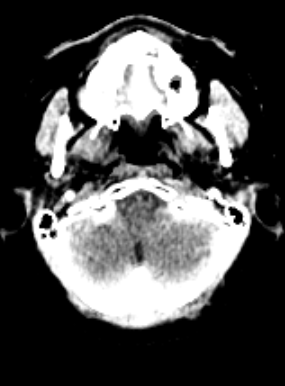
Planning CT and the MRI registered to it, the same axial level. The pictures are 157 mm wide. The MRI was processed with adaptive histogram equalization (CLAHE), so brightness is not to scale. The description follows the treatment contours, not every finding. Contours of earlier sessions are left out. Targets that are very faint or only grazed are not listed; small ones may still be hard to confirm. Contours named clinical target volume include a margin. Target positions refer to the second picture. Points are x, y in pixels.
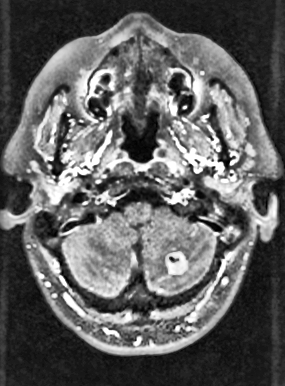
A metastasis in the left cerebellar hemisphere measures 17 x 14 mm; position: (177, 262).